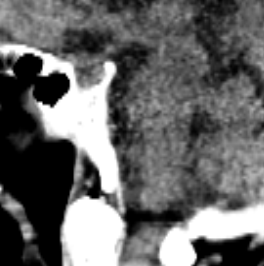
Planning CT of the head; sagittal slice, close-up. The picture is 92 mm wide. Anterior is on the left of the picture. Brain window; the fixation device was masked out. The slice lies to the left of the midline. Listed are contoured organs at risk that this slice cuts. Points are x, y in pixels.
Optic chiasm: (76, 56). Brainstem: (158, 99).